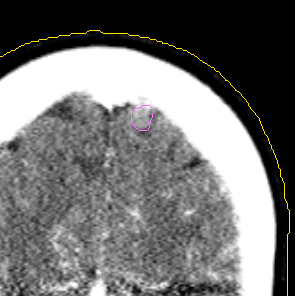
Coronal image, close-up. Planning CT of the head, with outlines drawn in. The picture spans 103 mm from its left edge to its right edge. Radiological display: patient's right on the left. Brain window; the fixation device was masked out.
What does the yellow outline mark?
The external contour of the head.
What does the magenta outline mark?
The gross tumor volume (GTV) of a metastasis in the left parietal lobe.